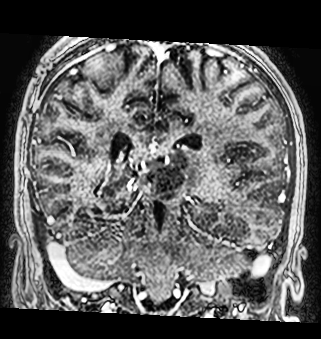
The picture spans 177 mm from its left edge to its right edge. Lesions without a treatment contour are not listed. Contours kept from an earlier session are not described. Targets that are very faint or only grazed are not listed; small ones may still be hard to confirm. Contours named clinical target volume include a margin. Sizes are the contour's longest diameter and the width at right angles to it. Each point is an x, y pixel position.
Brain MRI, T1-weighted; coronal slice. There is a tumor on the right, 10 x 7 mm, at (149, 184); (151, 193).